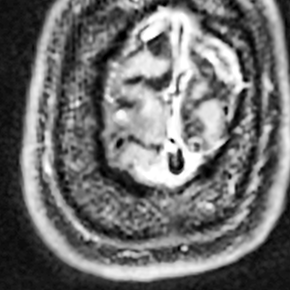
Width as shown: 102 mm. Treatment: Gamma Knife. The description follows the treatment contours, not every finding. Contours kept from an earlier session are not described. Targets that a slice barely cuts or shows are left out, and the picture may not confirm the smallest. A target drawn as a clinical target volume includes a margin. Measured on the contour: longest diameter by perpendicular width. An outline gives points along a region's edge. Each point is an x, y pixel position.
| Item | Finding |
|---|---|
| Study | Axial image, close-up. T1-weighted MRI of the head |
| Target | metastasis in the right frontal lobe, 10 x 9 mm, outline 125,105 135,107 141,116 139,126 130,131 123,130 114,117 114,110 |